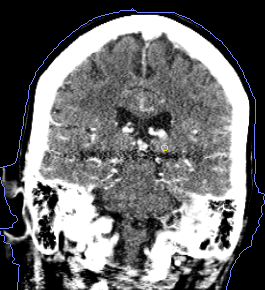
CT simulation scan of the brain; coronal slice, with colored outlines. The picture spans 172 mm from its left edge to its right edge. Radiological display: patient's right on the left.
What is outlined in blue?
The external contour of the head.
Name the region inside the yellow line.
The gross tumor volume (GTV) of a metastasis in the left thalamus.